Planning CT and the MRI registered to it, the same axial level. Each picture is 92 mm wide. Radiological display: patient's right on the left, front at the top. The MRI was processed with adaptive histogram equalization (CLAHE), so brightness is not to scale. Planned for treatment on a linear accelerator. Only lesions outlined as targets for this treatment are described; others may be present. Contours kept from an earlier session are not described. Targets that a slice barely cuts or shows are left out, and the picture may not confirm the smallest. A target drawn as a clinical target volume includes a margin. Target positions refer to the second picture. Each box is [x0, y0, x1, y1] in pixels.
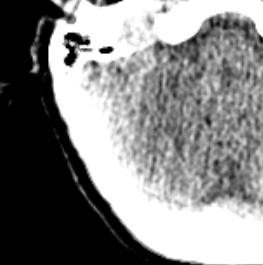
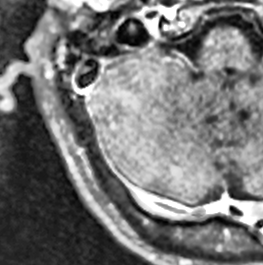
- A metastasis in the right cerebellar hemisphere, 5 mm: box [107, 118, 116, 130].
- There is a metastasis in the right cerebellar hemisphere, 4 mm, at box [170, 165, 181, 176].